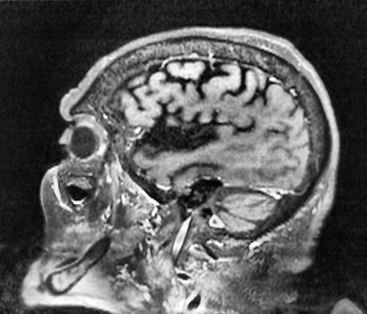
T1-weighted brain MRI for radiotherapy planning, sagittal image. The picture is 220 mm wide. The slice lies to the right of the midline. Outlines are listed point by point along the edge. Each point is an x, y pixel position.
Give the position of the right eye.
outline 72,125 83,125 94,137 95,147 86,159 70,159 62,152 62,136